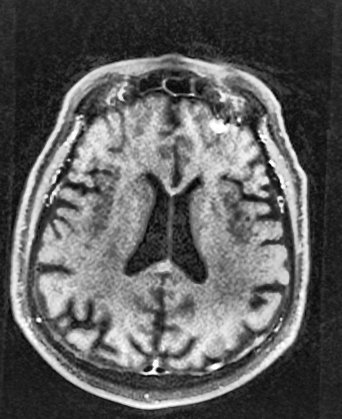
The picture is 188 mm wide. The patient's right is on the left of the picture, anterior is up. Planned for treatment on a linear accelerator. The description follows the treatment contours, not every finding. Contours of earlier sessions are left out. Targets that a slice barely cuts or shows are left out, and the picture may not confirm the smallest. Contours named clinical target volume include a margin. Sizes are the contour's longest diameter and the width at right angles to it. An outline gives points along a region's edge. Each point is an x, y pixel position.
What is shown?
T1-weighted brain MRI for radiotherapy planning; axial slice.
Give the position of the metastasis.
There is a metastasis in the left frontal lobe, 11 x 7 mm, at outline (213, 119) (223, 120) (225, 123) (228, 123) (229, 130) (216, 132) (212, 128).